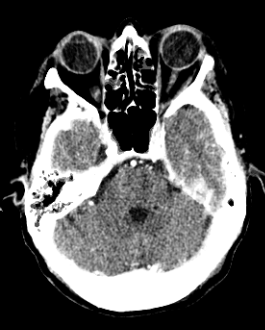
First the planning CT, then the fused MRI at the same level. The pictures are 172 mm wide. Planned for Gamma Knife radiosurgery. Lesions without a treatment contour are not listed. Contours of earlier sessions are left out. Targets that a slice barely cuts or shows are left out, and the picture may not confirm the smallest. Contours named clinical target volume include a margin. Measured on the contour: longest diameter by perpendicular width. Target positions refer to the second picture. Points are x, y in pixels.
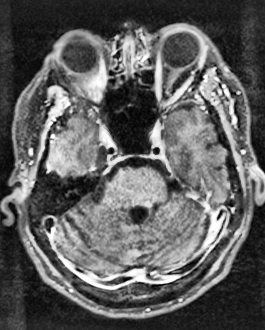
A metastasis in the cerebellar vermis, 9 x 7 mm: (134, 254).